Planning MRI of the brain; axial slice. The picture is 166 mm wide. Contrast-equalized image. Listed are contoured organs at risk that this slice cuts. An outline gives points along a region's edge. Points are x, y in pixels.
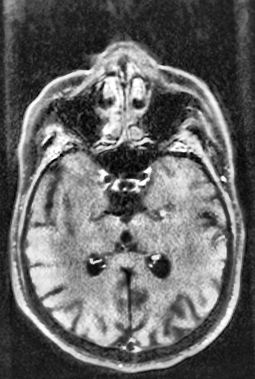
Brainstem: outline 139,213 142,213 144,216 162,222 162,231 152,234 136,233 128,230 109,233 106,231 97,230 93,227 94,222 111,214 117,215 124,222 129,222 135,214.